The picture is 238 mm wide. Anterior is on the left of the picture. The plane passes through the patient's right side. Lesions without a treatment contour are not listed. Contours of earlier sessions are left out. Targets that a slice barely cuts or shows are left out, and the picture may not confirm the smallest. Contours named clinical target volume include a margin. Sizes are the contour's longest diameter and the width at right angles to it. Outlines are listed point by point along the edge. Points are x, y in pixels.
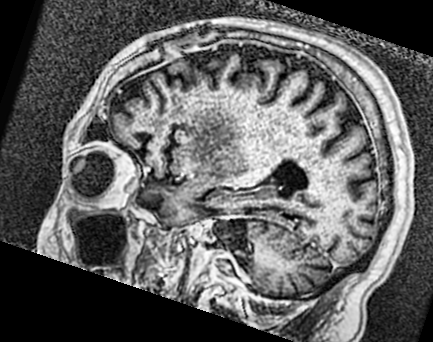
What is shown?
T1-weighted brain MRI for radiotherapy planning, sagittal image.
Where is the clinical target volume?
There is a clinical target volume on the right, 64 x 43 mm, at outline 174,89 198,89 208,94 208,100 228,100 248,125 247,132 236,139 246,155 214,166 181,166 175,158 180,153 175,144 183,137 156,137 149,126 134,122 156,107 162,93, with a gap at outline 169,126 188,126 188,129 169,129.
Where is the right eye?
outline 85,148 110,148 117,167 112,188 98,203 76,202 65,174 72,159
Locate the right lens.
outline 80,158 85,158 87,160 87,165 80,177 75,177 74,167